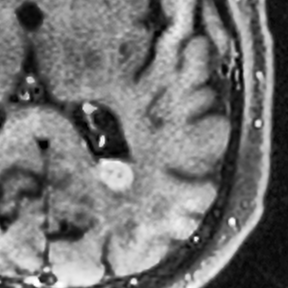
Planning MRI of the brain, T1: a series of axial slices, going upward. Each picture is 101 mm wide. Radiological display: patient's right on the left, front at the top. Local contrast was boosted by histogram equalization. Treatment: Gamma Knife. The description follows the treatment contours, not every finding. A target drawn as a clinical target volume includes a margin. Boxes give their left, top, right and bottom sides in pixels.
Axial: 11 mm across and 10 mm from front to back, box left=100, top=160, right=132, bottom=189.
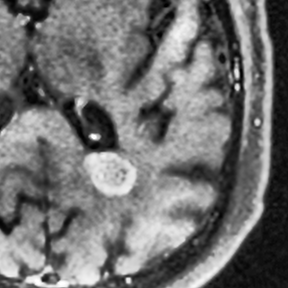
Axial: 18 mm across and 15 mm from front to back, box left=87, top=153, right=137, bottom=196.
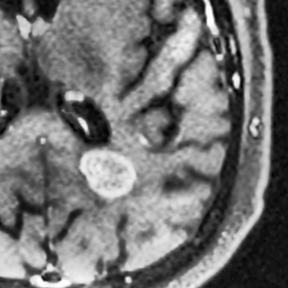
Axial: 20 mm across and 18 mm from front to back, box left=80, top=148, right=137, bottom=200.
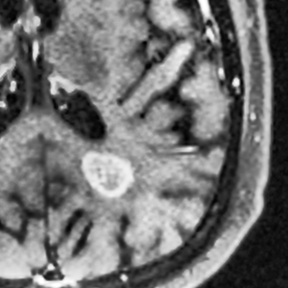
Axial: 18 mm across and 17 mm from front to back.
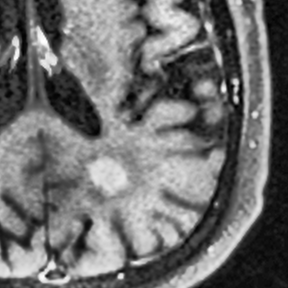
Axial: 15 mm across and 14 mm from front to back, box left=87, top=157, right=130, bottom=196.
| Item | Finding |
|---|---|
| Target | metastasis in the left parietal lobe, 20 x 18 x 18 mm, 2.8 mL |